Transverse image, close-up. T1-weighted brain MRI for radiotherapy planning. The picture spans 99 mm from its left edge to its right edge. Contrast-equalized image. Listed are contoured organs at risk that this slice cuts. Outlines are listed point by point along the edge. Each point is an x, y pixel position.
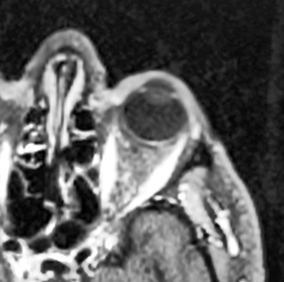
- Left lens: outline 143,91 163,91 167,97 163,101 142,101 140,94.
- The left eye is at outline 144,73 174,78 192,103 184,134 159,151 133,147 114,115 118,91.